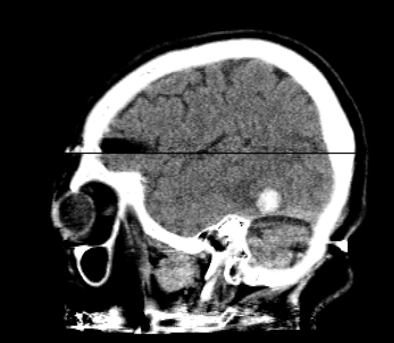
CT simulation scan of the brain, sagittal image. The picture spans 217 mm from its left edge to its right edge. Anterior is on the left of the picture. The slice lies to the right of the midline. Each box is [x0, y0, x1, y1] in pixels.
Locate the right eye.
box [53, 193, 95, 237]